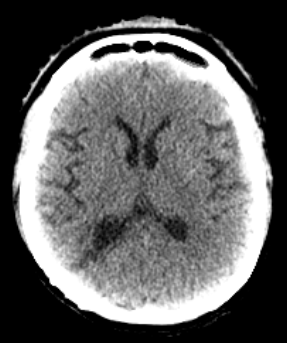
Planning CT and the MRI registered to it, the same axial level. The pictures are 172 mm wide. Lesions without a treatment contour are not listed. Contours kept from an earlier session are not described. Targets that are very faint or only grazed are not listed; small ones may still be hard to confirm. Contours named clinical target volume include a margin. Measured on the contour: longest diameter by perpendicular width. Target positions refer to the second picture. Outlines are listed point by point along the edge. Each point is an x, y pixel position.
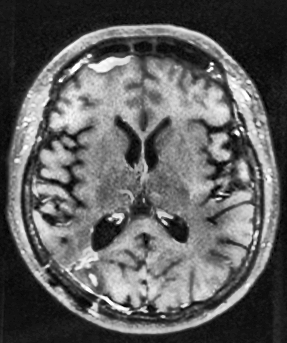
- A metastasis in the right frontal lobe measures 27 x 8 mm; position: outline 133,55 129,60 129,62 127,62 124,65 114,65 107,71 97,71 95,68 90,67 92,62 100,62 102,59 106,59 109,56 115,56 117,58 122,59 126,56.